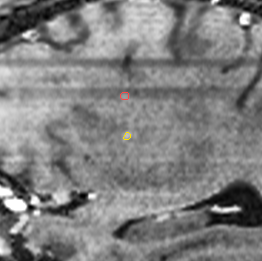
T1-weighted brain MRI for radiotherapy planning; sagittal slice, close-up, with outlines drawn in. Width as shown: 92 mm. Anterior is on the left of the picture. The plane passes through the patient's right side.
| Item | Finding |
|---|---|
| Red | the gross tumor volume (GTV) of a metastasis in the right frontal lobe |
| Yellow | the gross tumor volume (GTV) of a metastasis on the right |